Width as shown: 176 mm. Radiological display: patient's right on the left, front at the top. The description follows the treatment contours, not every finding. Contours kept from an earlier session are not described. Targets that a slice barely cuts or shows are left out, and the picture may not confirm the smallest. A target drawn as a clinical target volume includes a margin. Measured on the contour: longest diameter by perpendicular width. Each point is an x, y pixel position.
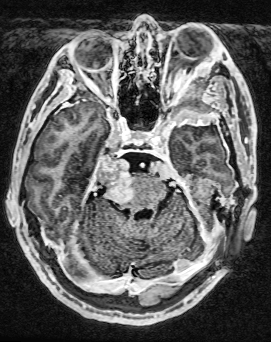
T1-weighted brain MRI for radiotherapy planning; transverse slice. A tumor on the right, 56 x 32 mm: (111, 175).